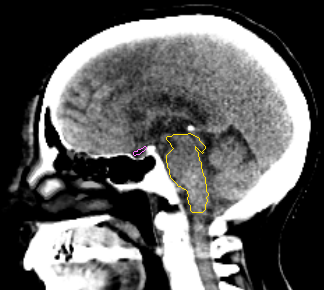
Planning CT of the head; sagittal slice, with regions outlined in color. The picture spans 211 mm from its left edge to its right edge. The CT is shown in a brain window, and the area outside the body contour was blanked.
{"yellow": "the brainstem", "magenta": "the optic chiasm"}